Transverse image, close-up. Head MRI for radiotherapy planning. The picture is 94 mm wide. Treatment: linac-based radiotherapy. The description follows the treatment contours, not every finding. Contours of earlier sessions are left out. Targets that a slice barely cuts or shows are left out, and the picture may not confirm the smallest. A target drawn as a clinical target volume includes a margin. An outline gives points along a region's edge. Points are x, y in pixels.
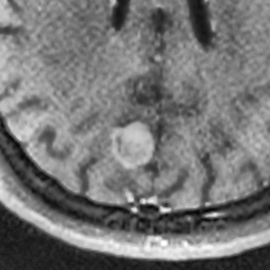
- A metastasis on the right measures 18 mm; position: outline 136,122 146,125 154,139 154,151 145,164 126,170 111,154 109,134 112,128 123,128.